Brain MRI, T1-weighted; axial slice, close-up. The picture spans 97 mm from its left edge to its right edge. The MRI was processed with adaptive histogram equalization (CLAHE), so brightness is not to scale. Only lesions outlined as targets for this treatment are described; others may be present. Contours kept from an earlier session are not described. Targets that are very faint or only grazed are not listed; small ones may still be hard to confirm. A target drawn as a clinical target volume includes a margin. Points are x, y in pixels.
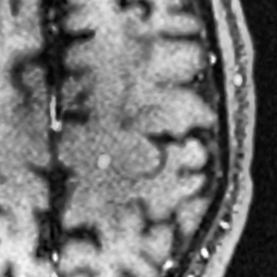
Findings: A metastasis in the left frontal lobe measures 4 mm; position: (104, 160).
Impression: Metastasis in the left frontal lobe.